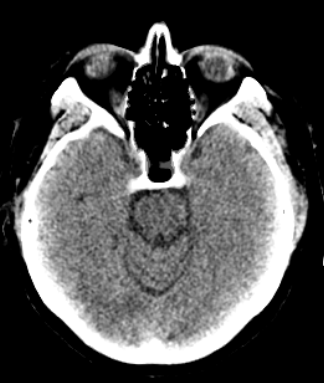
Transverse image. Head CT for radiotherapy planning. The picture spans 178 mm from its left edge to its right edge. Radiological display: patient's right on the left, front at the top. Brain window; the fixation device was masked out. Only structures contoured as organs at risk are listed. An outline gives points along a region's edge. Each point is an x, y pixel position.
Findings: Position of the left eye: outline (211, 47) (225, 47) (236, 57) (235, 76) (223, 86) (206, 83) (197, 70) (199, 56). Brainstem: outline (180, 192) (189, 195) (189, 215) (186, 221) (170, 241) (165, 242) (159, 233) (153, 241) (147, 240) (130, 215) (128, 200) (138, 196) (163, 196). Right eye: outline (94, 50) (111, 51) (118, 60) (118, 72) (109, 81) (94, 82) (84, 73) (84, 59).